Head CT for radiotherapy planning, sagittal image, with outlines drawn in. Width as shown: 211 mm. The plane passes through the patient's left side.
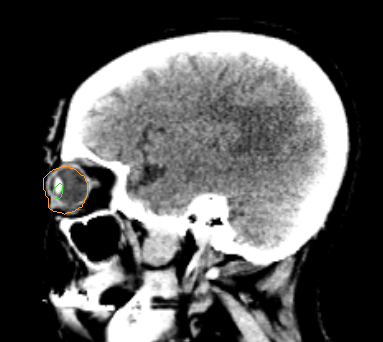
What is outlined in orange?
The left eye.
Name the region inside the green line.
The left lens.